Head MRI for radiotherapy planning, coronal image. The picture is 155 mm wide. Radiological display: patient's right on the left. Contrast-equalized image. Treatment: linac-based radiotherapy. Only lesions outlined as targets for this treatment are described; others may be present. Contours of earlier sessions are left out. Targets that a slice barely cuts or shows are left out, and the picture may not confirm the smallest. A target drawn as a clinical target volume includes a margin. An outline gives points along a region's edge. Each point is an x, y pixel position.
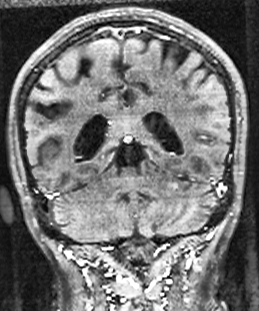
- There is a metastasis on the left, 2 mm, at outline 179,175 182,175 182,178 179,178.